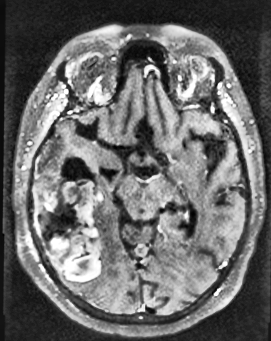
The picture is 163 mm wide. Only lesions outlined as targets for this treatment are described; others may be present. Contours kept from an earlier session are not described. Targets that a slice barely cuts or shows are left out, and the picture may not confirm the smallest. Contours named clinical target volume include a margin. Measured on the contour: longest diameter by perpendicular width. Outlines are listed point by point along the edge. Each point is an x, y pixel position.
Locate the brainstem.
outline 128,171 135,171 143,186 155,171 160,171 167,181 175,184 180,190 180,200 175,204 161,206 149,222 131,221 127,205 117,196
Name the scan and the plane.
T1-weighted brain MRI for radiotherapy planning, axial image.
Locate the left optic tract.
outline 151,156 155,156 155,158 157,159 158,161 160,161 160,163 162,164 163,166 165,166 166,169 159,169 155,166 155,165 151,161 150,161 150,157
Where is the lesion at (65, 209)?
There is a resection cavity in the right temporal region, 70 x 45 mm.